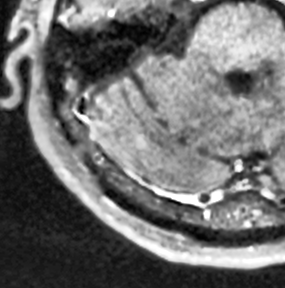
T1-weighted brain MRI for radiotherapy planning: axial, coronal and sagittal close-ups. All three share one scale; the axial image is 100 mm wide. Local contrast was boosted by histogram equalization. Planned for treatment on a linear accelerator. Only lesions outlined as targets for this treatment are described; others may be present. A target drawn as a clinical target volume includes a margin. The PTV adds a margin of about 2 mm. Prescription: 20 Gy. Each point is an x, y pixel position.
Axial: 6 mm across and 7 mm from front to back, (143, 141).
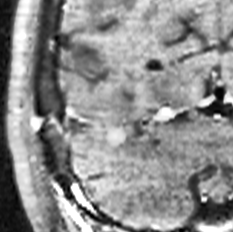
Coronal: 6 mm wide and 7 mm high, (117, 143).
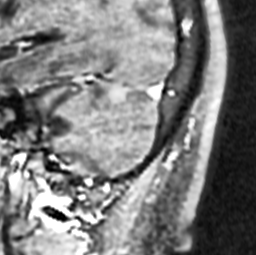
Sagittal: 7 mm from front to back and 7 mm high, (116, 100).
- The metastasis in the right cerebellar hemisphere measures 6 mm from side to side, 7 mm from front to back and 7 mm in height, with a volume of 0.17 mL.